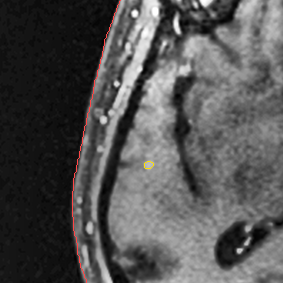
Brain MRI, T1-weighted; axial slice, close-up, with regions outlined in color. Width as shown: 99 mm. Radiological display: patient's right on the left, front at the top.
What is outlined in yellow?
The gross tumor volume (GTV) of a metastasis in the right temporal lobe.
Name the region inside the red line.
The external contour of the head.